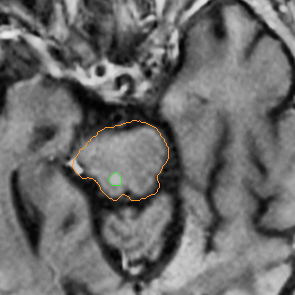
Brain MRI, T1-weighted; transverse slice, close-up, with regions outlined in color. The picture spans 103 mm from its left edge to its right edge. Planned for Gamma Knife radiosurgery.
{"green": "the gross tumor volume (GTV) of a metastasis in the brainstem", "orange": "the brainstem"}